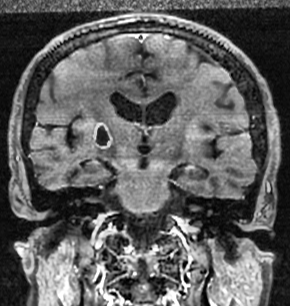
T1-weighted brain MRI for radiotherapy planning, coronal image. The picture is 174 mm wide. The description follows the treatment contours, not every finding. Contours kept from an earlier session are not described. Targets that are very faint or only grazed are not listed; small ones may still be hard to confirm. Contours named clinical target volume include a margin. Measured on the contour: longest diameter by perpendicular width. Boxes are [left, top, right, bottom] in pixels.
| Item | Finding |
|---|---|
| Target | metastasis in the right thalamus, 17 x 12 mm, box [94, 123, 113, 150] |